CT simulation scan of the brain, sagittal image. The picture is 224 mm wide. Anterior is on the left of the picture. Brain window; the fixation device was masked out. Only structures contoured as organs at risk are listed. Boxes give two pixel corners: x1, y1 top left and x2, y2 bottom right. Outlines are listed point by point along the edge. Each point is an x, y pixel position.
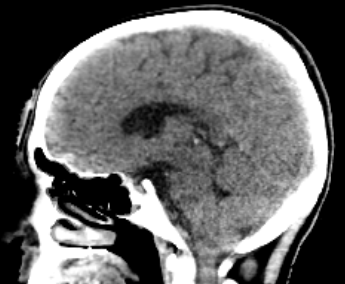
{"brainstem": "box x1=168 y1=158 x2=221 y2=271", "optic chiasm": "outline 151,155 157,155 160,160 158,160 151,166 148,166 144,169 138,170 143,164 149,161"}